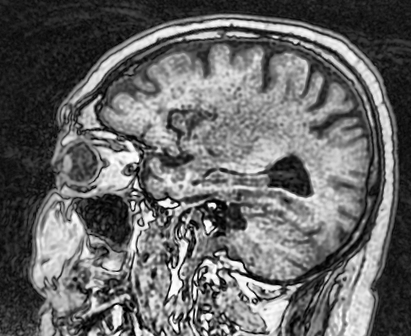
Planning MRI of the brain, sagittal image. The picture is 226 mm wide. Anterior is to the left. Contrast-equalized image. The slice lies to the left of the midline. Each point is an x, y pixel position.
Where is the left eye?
(79, 163)
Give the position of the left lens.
(66, 169)
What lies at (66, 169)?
The left lens.